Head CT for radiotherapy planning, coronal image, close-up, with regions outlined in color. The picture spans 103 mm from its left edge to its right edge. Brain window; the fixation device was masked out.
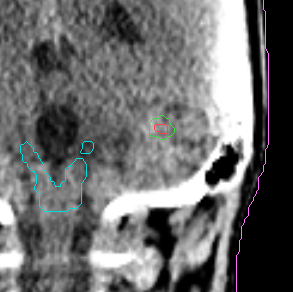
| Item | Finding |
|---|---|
| Red | the gross tumor volume (GTV) of a metastasis in the left cerebellar hemisphere |
| Green | the planning target volume (PTV) |
| Magenta | the external contour of the head |
| Cyan | the brainstem |